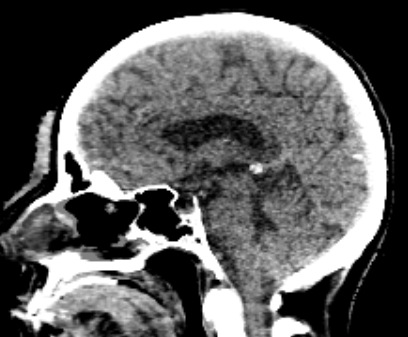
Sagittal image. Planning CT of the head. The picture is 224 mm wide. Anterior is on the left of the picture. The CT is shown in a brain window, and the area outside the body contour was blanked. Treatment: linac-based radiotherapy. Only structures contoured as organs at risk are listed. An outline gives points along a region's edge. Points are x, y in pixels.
The brainstem is at outline 242,174 251,174 259,187 253,198 257,238 263,249 263,281 259,283 242,279 240,259 217,237 210,216 212,200 222,193 214,181. The optic chiasm is at outline 184,185 191,185 191,189 188,191 181,191 180,189 181,189.